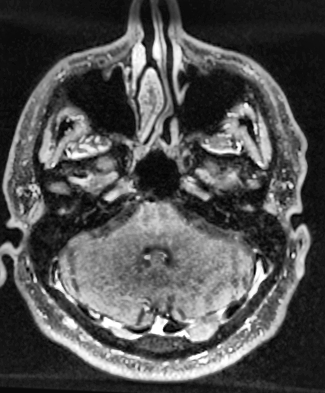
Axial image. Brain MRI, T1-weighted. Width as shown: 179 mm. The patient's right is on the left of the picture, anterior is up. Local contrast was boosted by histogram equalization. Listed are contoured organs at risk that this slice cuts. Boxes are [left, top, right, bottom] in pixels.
Findings: Position of the brainstem: box [128, 199, 187, 244].